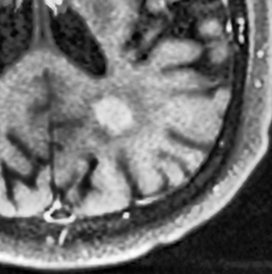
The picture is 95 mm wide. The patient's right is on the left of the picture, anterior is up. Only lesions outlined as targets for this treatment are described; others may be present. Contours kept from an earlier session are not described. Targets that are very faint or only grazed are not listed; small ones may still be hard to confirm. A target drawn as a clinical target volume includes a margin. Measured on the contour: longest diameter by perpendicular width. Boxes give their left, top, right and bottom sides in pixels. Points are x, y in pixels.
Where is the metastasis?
A metastasis in the left parietal lobe, 17 x 13 mm: box left=92, top=96, right=135, bottom=135.
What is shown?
Transverse image, close-up. T1-weighted MRI of the head.